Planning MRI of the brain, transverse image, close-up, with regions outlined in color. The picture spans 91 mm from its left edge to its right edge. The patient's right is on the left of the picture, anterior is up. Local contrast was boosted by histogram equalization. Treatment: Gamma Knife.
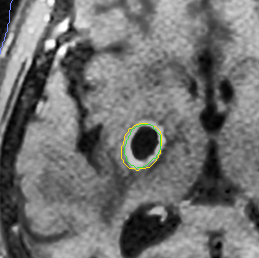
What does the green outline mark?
The contour of a metastasis in the right thalamus, treated in an earlier session.
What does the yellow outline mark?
The prescription isodose surface of an earlier Gamma Knife session (17 Gy, 50% line).
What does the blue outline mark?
The external contour of the head.